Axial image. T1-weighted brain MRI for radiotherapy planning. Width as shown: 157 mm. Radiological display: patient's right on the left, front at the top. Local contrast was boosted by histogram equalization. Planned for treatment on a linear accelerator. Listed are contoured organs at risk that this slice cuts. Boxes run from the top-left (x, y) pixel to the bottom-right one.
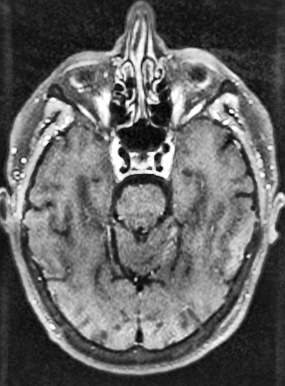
- The brainstem is at box (116, 185) to (169, 232).